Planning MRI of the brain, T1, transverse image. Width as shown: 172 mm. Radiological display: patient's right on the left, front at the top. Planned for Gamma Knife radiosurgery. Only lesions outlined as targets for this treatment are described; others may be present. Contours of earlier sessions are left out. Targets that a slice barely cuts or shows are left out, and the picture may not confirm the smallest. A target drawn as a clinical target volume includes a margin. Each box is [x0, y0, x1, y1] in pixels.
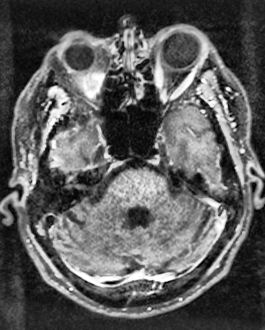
A metastasis in the cerebellar vermis, 6 x 5 mm: box [130, 249, 139, 255].